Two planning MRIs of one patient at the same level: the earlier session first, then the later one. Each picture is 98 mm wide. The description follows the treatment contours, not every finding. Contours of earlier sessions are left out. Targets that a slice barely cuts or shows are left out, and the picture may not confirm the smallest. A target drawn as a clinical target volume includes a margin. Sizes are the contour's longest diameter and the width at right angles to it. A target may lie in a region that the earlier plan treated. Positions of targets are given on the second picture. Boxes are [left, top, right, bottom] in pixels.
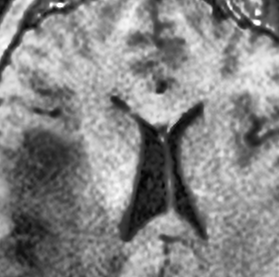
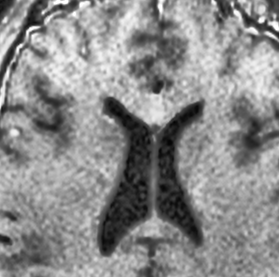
New target on the later scan: a metastasis in the right frontotemporal region, 4 mm, position box [10, 128, 19, 137]. The earlier plan had no target at this site. On the later scan a metastasis in the right frontal lobe was outlined as a new target, 4 mm, position box [107, 116, 116, 125]; the earlier plan had no target here.